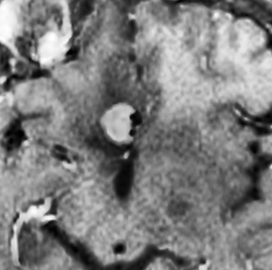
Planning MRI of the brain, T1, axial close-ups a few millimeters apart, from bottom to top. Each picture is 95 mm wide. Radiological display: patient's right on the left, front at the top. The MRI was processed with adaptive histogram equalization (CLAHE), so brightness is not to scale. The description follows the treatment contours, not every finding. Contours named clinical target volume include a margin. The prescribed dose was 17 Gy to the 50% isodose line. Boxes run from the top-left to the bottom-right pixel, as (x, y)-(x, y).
Axial: 9 mm across and 14 mm from front to back, box (105, 102)-(132, 143).
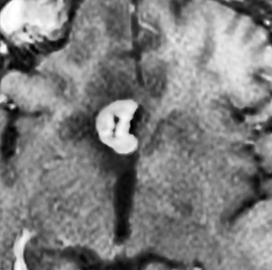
Axial: 15 mm across and 19 mm from front to back, box (98, 98)-(141, 153).
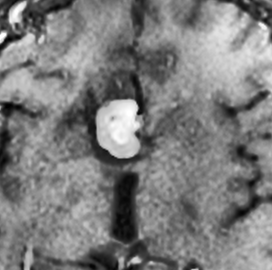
Axial: 17 mm across and 23 mm from front to back, box (96, 94)-(146, 159).
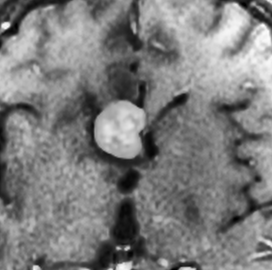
Axial: 19 mm across and 22 mm from front to back, box (94, 98)-(148, 160).
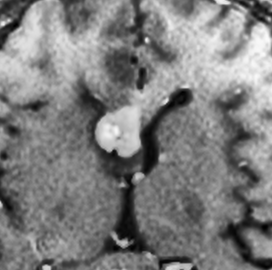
Axial: 17 mm across and 20 mm from front to back, box (96, 101)-(146, 157).
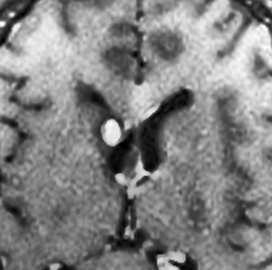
Axial: 12 mm across and 13 mm from front to back.
Findings: The metastasis in the corpus callosum measures 19 mm from side to side, 24 mm from front to back and 20 mm in height, with a volume of 3.9 mL.